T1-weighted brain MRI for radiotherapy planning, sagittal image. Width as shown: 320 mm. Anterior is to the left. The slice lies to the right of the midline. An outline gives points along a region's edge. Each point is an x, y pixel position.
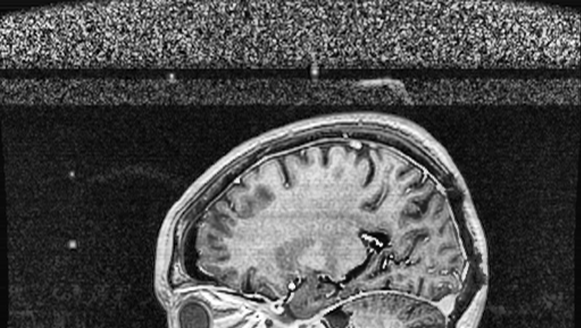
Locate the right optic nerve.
outline (222, 310) (230, 310) (232, 312) (236, 312) (236, 314) (230, 314) (228, 316) (221, 317) (218, 316) (218, 312) (220, 312)